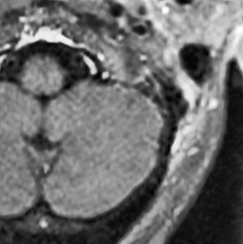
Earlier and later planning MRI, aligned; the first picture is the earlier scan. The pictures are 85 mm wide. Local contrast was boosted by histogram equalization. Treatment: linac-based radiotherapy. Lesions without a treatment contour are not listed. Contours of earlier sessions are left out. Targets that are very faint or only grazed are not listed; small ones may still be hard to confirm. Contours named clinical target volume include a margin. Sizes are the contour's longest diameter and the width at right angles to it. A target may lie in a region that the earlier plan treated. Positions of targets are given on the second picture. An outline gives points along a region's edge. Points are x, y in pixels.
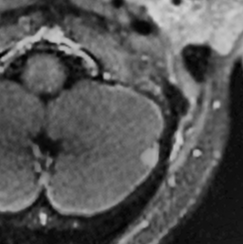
Findings: On the later scan a metastasis in the left cerebellar hemisphere was outlined as a new target, 7 mm, position outline 154,147 159,151 156,166 144,166 141,154; the earlier plan had no target here.